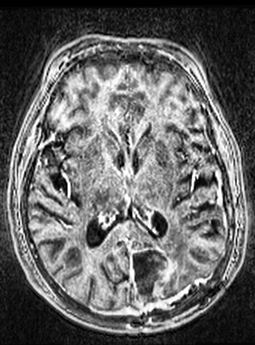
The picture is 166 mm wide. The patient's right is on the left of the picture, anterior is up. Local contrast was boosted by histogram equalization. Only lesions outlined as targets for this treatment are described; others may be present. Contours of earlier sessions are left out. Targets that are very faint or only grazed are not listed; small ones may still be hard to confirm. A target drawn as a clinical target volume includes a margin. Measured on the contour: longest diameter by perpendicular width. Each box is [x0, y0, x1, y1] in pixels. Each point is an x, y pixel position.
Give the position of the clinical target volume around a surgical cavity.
A clinical target volume around a surgical cavity in the left parieto-occipital region, 45 x 34 mm: box [130, 246, 176, 314].
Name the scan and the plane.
T1-weighted brain MRI for radiotherapy planning, axial image.